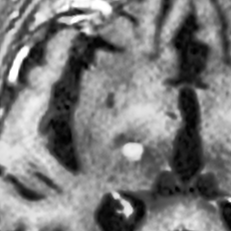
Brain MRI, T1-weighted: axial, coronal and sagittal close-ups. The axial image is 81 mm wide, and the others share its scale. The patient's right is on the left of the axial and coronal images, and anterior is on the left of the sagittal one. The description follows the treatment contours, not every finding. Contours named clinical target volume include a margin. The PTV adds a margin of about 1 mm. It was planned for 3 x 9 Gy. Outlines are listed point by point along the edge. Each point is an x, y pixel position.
Axial: 9 mm across and 7 mm from front to back.
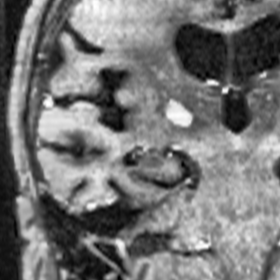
Coronal: 9 mm wide and 11 mm high, outline 170,102 184,110 191,119 191,127 187,133 179,133 176,128 167,124 165,115.
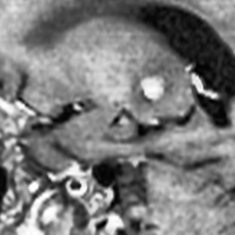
Sagittal: 7 mm from front to back and 8 mm high, outline 144,82 157,82 162,86 162,98 155,105 147,105 144,101 142,96.
The metastasis in the right internal capsule measures 9 mm from side to side, 8 mm from front to back and 11 mm in height, with a volume of 0.29 mL. The brainstem is 4 mm away.